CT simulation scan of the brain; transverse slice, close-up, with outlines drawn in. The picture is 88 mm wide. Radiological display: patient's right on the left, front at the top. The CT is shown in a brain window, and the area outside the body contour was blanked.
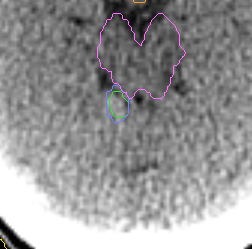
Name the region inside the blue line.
The planning target volume (PTV).
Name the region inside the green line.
The gross tumor volume (GTV) of a metastasis in the cerebellum.
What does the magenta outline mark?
The brainstem.
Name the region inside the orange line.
The optic chiasm.
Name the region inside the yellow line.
The external contour of the head.